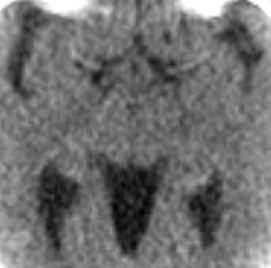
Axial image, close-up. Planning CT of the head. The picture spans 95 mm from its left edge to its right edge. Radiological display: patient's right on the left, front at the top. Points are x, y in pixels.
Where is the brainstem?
(128, 135)